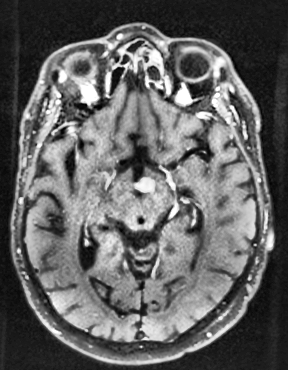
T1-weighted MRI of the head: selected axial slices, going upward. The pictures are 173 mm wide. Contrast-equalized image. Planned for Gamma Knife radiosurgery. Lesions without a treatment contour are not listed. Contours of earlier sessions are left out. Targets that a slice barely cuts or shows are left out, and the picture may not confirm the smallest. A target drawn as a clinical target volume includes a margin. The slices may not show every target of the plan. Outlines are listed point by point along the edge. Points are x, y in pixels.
A tumor on the left, 13 x 10 mm: outline 142,177 152,178 156,187 150,192 141,192 136,190 134,188 134,183 138,182.
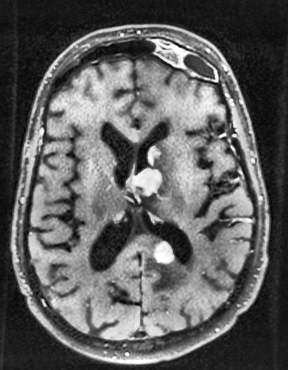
A tumor in or next to the ventricles measures 22 x 18 mm; position: outline 145,167 156,169 159,172 161,180 158,184 158,194 152,193 147,195 142,187 137,186 135,188 140,196 140,202 135,198 136,195 132,190 132,179 133,176 137,176. A tumor in or next to the ventricles, 10 x 6 mm: outline 152,147 156,147 158,149 157,149 156,151 155,151 153,153 153,154 154,153 159,153 159,155 158,155 155,158 155,159 152,163 149,163 149,152 151,150 151,148. A tumor in or next to the ventricles, 13 x 12 mm: outline 160,243 168,243 173,250 174,258 169,263 158,262 155,258 156,245.
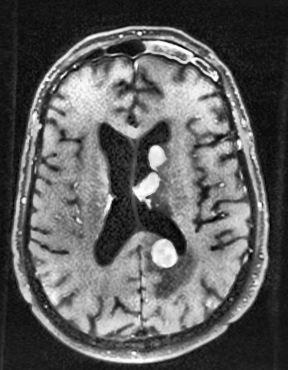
In or next to the ventricles, a tumor of 15 x 10 mm. A tumor in or next to the ventricles measures 15 x 10 mm. In or next to the ventricles, a tumor of 18 x 16 mm.
- The plan has four targets with a total volume of 6.1 mL.
- The largest is the tumor in or next to the ventricles, 2.4 mL.